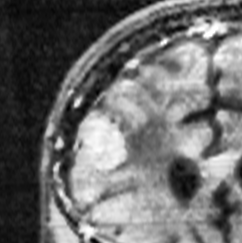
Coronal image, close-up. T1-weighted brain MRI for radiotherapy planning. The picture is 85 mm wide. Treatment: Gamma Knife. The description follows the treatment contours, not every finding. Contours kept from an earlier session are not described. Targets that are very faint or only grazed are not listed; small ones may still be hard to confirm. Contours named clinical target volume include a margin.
A metastasis in the right frontal lobe measures 19 x 17 mm.